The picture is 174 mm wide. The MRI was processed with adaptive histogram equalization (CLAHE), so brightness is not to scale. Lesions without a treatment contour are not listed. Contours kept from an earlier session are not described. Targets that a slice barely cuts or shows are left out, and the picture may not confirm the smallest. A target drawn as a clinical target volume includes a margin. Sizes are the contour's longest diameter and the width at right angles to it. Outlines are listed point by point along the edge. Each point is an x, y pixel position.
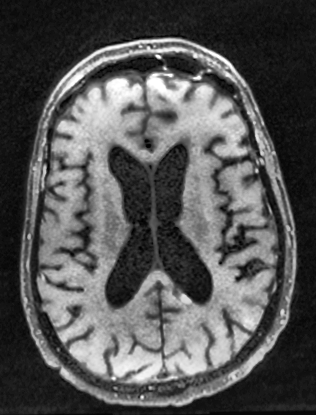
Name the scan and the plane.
Transverse image. Planning MRI of the brain.
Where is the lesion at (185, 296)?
There is a tumor in the left parietal lobe, 7 x 6 mm.